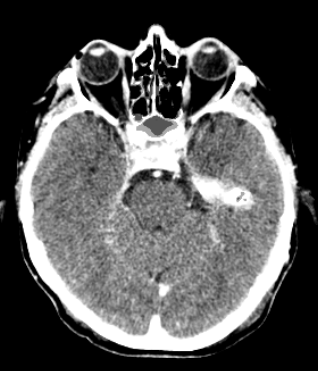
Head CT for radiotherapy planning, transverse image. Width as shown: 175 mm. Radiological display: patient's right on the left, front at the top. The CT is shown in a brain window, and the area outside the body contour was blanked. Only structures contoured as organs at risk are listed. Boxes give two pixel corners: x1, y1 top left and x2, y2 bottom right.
- Right eye: box x1=78 y1=42 x2=125 y2=89.
- Position of the right lens: box x1=95 y1=50 x2=109 y2=57.
- The left lens is at box x1=204 y1=48 x2=216 y2=53.
- Brainstem: box x1=129 y1=181 x2=185 y2=227.